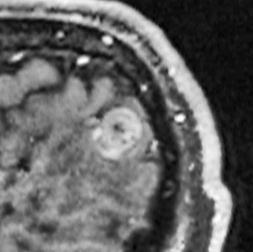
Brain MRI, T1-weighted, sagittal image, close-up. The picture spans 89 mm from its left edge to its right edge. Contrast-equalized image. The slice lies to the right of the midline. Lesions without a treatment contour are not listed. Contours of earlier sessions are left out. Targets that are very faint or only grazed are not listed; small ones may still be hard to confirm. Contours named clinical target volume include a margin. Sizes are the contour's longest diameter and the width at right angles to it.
- There is a metastasis in the right parietal lobe, 20 x 16 mm.